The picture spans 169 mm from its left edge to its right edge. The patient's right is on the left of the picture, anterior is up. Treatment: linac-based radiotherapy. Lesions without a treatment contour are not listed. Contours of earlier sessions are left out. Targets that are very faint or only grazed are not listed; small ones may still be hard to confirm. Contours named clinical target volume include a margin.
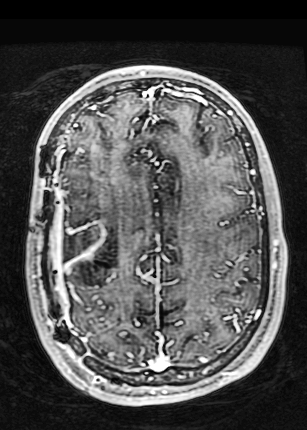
Brain MRI, T1-weighted; axial slice. A tumor in the right frontoparietal region measures 43 x 38 mm.